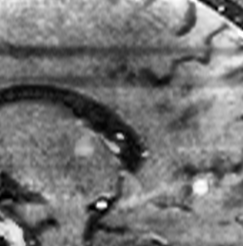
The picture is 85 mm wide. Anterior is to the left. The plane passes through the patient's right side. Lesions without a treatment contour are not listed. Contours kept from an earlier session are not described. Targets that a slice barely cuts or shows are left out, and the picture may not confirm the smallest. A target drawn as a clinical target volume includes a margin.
{"study": "Brain MRI, T1-weighted, sagittal image, close-up", "target 1": "metastasis in the right deep gray matter region, 6 mm", "target 2": "metastasis in the right parieto-occipital region, 6 x 5 mm"}